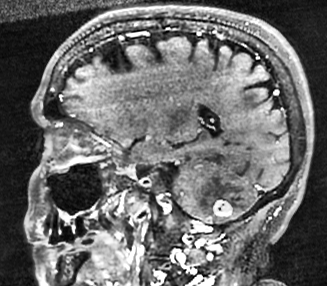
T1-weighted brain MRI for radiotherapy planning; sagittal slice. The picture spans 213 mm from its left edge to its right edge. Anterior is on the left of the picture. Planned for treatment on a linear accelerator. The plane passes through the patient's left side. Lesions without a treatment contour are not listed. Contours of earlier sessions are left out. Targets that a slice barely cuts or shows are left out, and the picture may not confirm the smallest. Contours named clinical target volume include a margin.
A metastasis of 14 x 12 mm lies in the left cerebellar hemisphere.